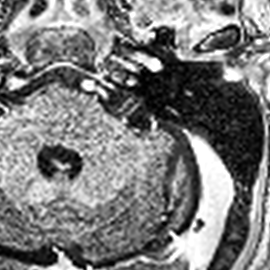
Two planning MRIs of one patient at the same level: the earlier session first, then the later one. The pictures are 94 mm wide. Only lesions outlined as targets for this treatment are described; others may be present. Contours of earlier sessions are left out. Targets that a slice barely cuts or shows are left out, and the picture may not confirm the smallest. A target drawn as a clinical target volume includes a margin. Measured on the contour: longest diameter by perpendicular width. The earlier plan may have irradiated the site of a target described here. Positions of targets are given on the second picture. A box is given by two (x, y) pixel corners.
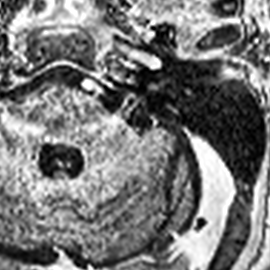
{"target 1": "new lesion in the left internal auditory canal, 20 x 8 mm, position box (122, 85)-(167, 122), not a target earlier"}